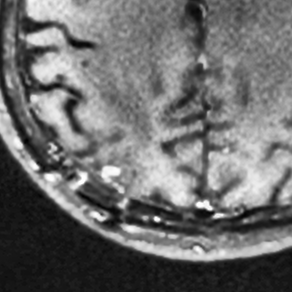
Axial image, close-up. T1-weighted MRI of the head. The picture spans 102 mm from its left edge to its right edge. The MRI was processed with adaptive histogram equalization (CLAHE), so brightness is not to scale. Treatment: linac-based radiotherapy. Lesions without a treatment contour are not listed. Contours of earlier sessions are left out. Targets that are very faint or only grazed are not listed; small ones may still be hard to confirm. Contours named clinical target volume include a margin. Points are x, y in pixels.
Findings: There is a metastasis in the right parietal lobe, 5 mm, at (108, 171).
Impression: Metastasis in the right parietal lobe.